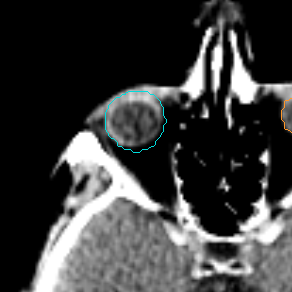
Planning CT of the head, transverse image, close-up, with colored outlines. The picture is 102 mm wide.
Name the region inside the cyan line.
The right eye.
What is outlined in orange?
The left eye.